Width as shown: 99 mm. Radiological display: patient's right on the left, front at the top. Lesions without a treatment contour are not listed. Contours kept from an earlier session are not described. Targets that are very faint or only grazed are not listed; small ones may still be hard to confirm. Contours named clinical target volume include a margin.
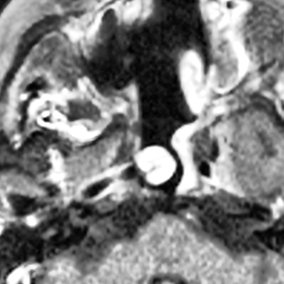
Planning MRI of the brain, T1; axial slice, close-up. There is a tumor at the right skull base, 18 x 12 mm.